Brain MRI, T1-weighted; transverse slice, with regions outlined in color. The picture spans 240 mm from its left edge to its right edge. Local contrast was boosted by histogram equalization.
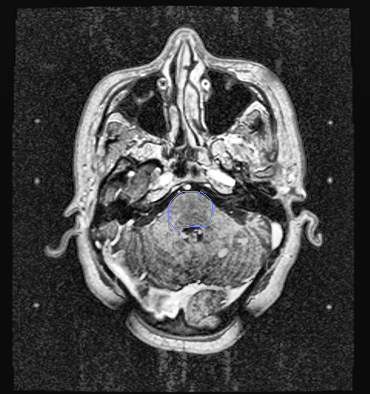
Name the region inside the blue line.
The brainstem.